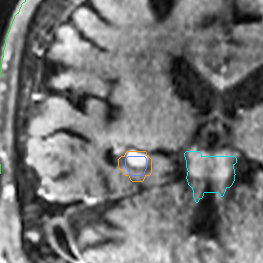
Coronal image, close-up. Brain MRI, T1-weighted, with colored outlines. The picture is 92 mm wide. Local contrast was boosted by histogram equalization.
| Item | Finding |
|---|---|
| Blue | the gross tumor volume (GTV) of a metastasis in the right hippocampus |
| Orange | the planning target volume (PTV) |
| Cyan | the brainstem |
| Green | the external contour of the head |